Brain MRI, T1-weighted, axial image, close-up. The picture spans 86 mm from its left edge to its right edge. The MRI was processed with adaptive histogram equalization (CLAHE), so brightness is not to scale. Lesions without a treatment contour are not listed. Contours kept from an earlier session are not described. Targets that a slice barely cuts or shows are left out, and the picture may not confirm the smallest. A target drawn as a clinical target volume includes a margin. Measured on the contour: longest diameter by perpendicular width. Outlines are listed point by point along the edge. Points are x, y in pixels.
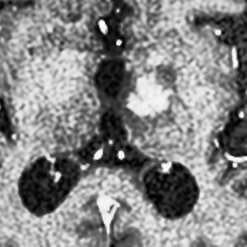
A tumor on the left measures 15 mm; position: outline 142,76 157,80 168,96 167,110 156,117 138,117 127,109 127,94.